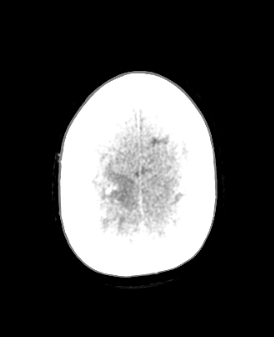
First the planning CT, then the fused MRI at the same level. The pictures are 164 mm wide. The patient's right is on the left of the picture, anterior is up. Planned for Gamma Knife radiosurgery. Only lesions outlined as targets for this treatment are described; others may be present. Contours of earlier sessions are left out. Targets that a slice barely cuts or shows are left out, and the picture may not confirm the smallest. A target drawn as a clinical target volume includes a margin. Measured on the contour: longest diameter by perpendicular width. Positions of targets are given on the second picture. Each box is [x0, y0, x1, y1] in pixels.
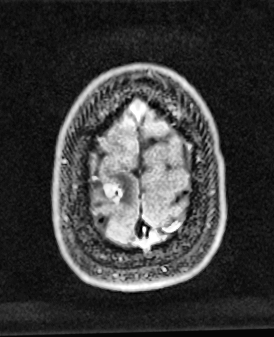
- A metastasis in the right frontal lobe measures 15 x 10 mm; position: box [103, 183, 123, 205].